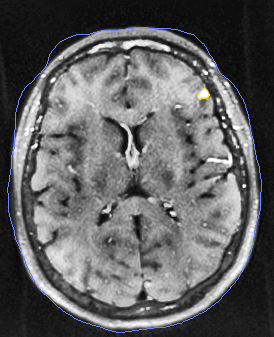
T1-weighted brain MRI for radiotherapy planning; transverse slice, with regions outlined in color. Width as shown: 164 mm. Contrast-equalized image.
- Yellow: the gross tumor volume (GTV) of a metastasis in the left frontal lobe.
- Blue: the external contour of the head.